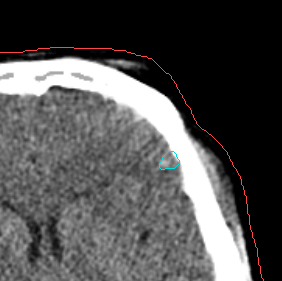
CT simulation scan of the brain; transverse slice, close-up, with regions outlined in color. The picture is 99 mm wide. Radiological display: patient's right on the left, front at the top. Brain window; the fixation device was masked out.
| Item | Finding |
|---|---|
| Cyan | the gross tumor volume (GTV) of a metastasis in the left frontal lobe |
| Red | the external contour of the head |